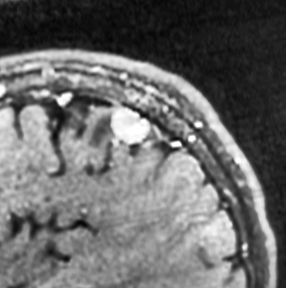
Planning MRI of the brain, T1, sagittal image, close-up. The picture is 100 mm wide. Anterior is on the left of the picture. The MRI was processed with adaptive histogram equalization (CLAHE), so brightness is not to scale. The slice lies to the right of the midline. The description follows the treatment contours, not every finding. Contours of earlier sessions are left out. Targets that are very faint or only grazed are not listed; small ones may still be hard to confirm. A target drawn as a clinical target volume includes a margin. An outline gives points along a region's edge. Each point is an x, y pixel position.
There is a metastasis in the right parietal lobe, 14 x 11 mm, at outline (126, 107) (139, 113) (148, 124) (143, 136) (135, 141) (125, 141) (118, 137) (110, 123) (112, 111).